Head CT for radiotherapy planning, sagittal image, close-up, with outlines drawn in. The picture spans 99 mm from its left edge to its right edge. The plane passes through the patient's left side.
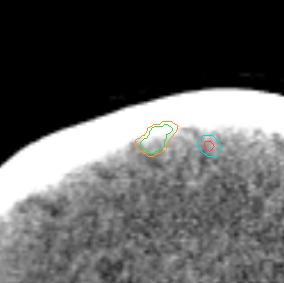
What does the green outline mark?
The gross tumor volume (GTV) of a metastasis in the left frontal lobe.
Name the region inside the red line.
The gross tumor volume (GTV) of a metastasis in the left parietal lobe.
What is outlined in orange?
The planning target volume (PTV).
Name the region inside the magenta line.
The combined planning target volume of several targets.
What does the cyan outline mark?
The planning target volume (PTV).